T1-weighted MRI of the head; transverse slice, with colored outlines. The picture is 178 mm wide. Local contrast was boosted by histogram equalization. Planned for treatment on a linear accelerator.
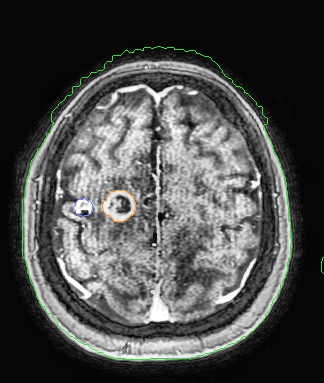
- Orange: the gross tumor volume (GTV) of a metastasis in the right frontal lobe.
- Blue: the gross tumor volume (GTV) of a metastasis in the right frontal lobe.
- Green: the external contour of the head.